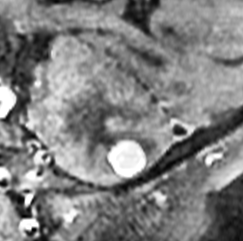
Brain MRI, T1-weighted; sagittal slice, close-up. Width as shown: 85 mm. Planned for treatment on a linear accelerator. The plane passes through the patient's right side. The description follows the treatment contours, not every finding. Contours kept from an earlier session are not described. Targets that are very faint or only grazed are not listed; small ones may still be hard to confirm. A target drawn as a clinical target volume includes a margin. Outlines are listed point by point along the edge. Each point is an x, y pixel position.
A metastasis in the right cerebellar hemisphere, 15 x 13 mm: outline (118, 139) (134, 139) (144, 156) (143, 168) (130, 179) (115, 176) (107, 158).